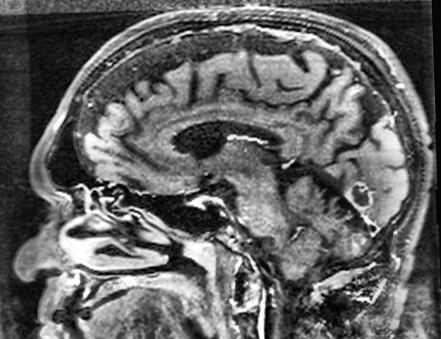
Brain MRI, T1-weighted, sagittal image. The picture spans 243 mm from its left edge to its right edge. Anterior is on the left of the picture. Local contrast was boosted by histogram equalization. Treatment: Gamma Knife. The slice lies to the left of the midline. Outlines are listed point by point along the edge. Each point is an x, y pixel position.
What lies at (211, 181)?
The left optic tract.
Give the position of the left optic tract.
outline 210,180 215,180 214,183 209,183 208,181
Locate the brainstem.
outline 252,169 270,169 272,178 282,184 281,217 291,233 283,245 268,234 253,237 240,216 238,189 226,174